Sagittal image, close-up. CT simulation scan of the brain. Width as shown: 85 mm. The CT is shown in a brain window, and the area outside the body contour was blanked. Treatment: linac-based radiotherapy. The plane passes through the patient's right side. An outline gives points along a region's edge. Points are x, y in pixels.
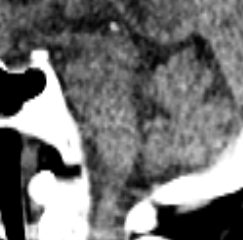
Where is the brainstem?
outline 75,29 118,29 143,57 134,63 137,76 128,92 126,186 102,176 90,120 67,90 67,62 80,52 69,42